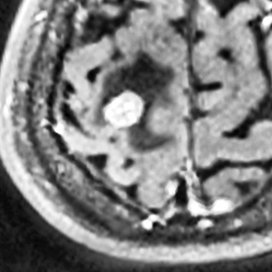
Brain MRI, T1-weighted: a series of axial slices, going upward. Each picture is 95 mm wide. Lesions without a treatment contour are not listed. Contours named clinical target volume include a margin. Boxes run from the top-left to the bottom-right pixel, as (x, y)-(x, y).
Axial: 13 mm across and 12 mm from front to back, box (107, 92)-(143, 125).
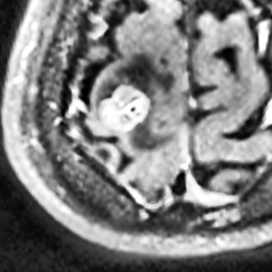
Axial: 16 mm across and 15 mm from front to back, box (103, 87)-(148, 130).
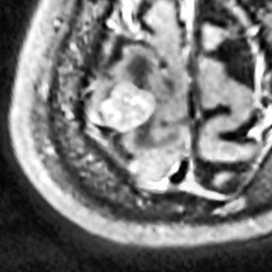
Axial: 18 mm across and 16 mm from front to back.
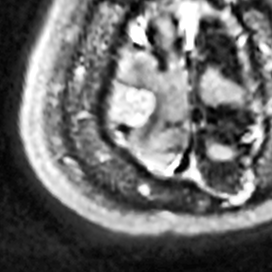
Axial: 16 mm across and 14 mm from front to back.
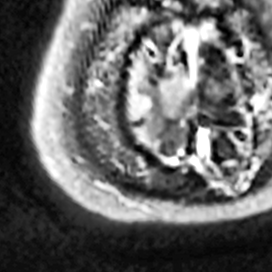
Axial: 8 mm across and 9 mm from front to back, box (128, 93)-(152, 119).
Target: a metastasis in the right frontal lobe, 19 x 17 x 17 mm (transverse, anteroposterior, craniocaudal), 2.2 mL.